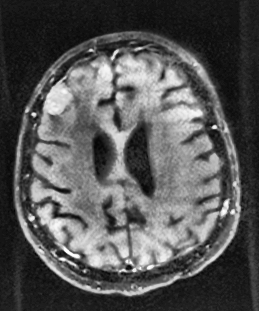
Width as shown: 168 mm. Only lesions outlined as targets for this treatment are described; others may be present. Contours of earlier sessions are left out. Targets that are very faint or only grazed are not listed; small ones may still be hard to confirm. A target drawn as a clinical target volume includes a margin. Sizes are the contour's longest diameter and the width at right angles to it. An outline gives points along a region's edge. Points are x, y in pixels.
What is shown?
Transverse image. Planning MRI of the brain, T1.
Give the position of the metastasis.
A metastasis in the right frontal lobe measures 20 x 17 mm; position: outline 56,84 63,85 67,88 73,99 68,104 64,112 60,114 51,114 45,109 44,106 48,93.